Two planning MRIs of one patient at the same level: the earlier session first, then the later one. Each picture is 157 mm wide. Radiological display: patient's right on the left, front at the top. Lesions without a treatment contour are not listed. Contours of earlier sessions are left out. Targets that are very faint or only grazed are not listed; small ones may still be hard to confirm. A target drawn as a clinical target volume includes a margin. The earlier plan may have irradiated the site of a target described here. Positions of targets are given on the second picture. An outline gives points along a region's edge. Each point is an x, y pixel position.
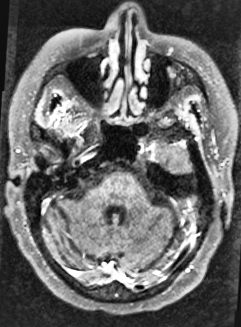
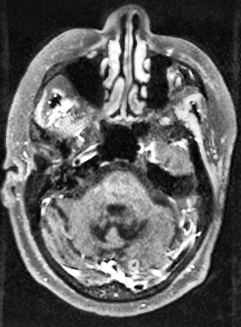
New target on the later scan: a metastasis along the left side of the tentorium, 9 mm, position outline (131, 260) (137, 260) (140, 264) (140, 269) (136, 272) (130, 272) (128, 270) (127, 265). The earlier plan had no target at this site.